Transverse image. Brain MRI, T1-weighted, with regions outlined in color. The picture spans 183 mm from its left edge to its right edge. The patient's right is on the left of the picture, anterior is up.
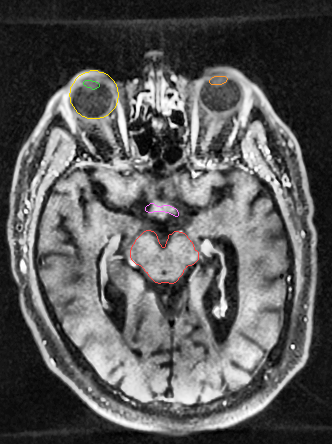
- Green: the right lens.
- Orange: the left lens.
- Yellow: the right eye.
- Red: the brainstem.
- Magenta: the optic chiasm.